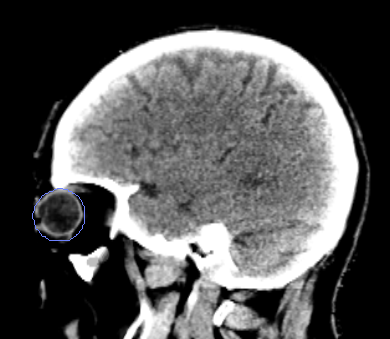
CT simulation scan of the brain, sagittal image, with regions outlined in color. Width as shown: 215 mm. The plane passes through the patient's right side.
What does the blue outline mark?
The right eye.